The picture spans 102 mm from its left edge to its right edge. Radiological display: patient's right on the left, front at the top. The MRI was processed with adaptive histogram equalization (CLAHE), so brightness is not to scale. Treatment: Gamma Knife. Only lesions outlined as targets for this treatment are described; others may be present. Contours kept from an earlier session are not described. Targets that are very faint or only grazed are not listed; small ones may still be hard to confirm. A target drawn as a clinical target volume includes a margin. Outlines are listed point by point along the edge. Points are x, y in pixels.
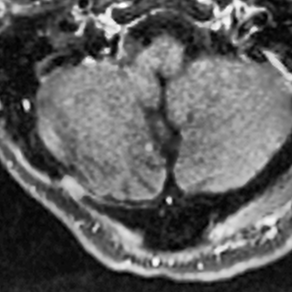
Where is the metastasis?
A metastasis in the cerebellum, 4 mm: outline 147,143 156,147 152,154 145,151.
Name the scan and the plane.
Planning MRI of the brain; axial slice, close-up.